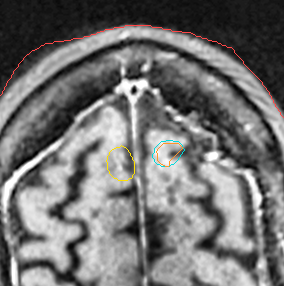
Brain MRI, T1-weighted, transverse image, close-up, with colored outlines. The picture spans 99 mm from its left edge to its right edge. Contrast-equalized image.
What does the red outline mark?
The external contour of the head.
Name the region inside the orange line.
The contour of a metastasis in the left superior frontal lobe, treated in an earlier session.
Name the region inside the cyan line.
A prescription isodose surface of an earlier Gamma Knife session.
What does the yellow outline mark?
A prescription isodose surface of an earlier Gamma Knife session.